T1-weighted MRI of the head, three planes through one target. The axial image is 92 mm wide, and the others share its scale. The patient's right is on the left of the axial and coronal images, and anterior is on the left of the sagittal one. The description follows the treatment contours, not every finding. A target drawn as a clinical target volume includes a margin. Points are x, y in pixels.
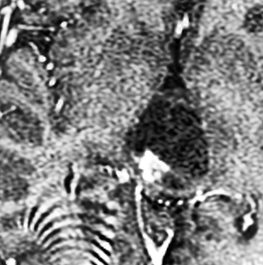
Axial: 12 mm across and 13 mm from front to back.
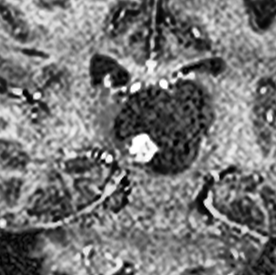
Coronal: 12 mm wide and 6 mm high (largest piece), (140, 156); (141, 140).
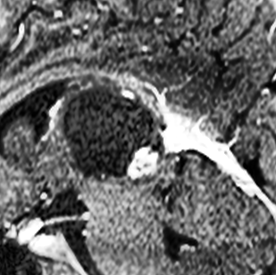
Sagittal: 13 mm from front to back and 7 mm high (largest piece).
- Target: a tumor on the right, 12 x 15 x 14 mm (transverse, anteroposterior, craniocaudal), 0.74 mL.
- It lies 10 mm from the right optic tract.